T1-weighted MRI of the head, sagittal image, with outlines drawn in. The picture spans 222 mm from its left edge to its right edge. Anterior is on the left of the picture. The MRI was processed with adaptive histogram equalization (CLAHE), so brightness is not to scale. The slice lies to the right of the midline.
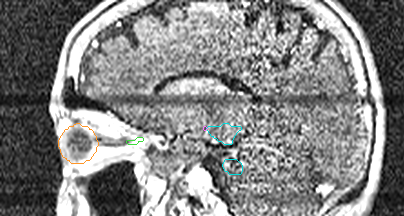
{"green": "the right optic nerve", "cyan": "the brainstem", "magenta": "the right optic tract", "orange": "the right eye"}